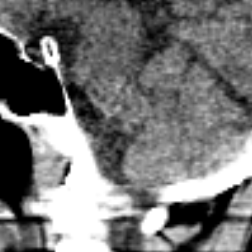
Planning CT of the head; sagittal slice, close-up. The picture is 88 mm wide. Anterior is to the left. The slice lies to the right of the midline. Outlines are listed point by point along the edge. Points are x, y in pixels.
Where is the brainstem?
outline (81, 8) (133, 13) (144, 20) (135, 88) (142, 113) (139, 136) (124, 136) (120, 117) (101, 116) (78, 82) (73, 54) (80, 40)